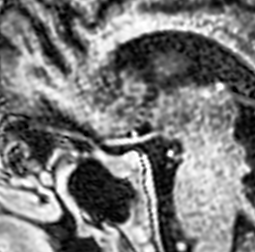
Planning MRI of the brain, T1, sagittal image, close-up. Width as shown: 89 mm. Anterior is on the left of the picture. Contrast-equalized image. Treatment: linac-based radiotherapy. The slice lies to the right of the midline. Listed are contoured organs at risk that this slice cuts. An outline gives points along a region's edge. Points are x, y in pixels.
Findings: Position of the optic chiasm: outline 121,134 138,134 142,135 142,140 118,141 117,135.